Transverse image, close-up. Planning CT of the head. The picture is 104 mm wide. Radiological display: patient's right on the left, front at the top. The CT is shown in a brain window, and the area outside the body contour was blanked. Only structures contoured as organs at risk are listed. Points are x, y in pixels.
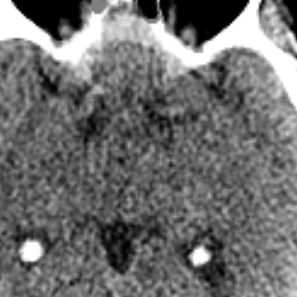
{"optic chiasm": "(136, 93)", "brainstem": "(154, 168)"}